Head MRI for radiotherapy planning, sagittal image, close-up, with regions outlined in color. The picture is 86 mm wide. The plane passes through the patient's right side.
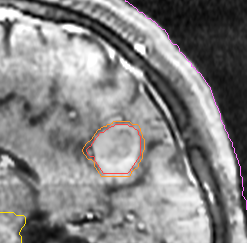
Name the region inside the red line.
The gross tumor volume (GTV) of a metastasis on the right.
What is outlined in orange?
The combined planning target volume of several targets.
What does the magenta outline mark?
The external contour of the head.
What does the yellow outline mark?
The brainstem.